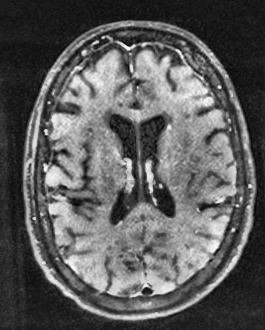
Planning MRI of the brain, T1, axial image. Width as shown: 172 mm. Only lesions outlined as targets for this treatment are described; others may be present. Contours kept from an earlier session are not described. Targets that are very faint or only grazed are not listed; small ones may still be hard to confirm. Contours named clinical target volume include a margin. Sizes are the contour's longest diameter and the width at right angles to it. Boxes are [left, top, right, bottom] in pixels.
- A metastasis in the left occipital lobe, 10 x 6 mm: box [161, 284, 175, 294].